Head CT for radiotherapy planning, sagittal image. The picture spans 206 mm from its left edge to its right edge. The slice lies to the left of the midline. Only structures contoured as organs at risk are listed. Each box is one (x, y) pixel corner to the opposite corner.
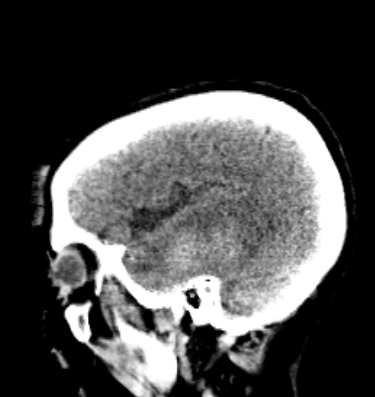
The left eye is at box (48, 256) to (86, 292).